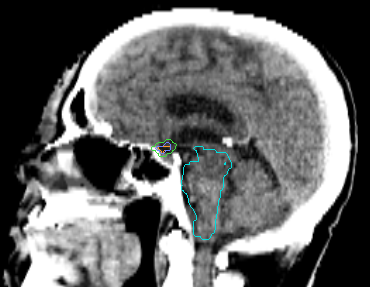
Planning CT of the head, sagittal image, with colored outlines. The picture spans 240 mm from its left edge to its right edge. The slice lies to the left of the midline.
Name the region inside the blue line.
The optic apparatus.
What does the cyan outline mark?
The brainstem.
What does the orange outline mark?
The optic chiasm.
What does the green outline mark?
The planning risk volume of the optic apparatus, which adds a margin to it.